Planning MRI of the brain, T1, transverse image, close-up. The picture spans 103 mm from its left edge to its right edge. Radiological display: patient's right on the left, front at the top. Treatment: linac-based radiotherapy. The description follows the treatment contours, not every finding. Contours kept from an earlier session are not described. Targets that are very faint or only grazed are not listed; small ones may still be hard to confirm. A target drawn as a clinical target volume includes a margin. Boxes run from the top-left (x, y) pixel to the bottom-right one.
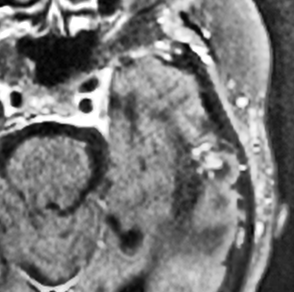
Findings: There is a metastasis in the left temporal lobe, 12 mm, at box (194, 144) to (223, 176). Brainstem: box (8, 135) to (97, 210).
Impression: Metastasis in the left temporal lobe.